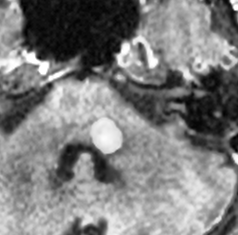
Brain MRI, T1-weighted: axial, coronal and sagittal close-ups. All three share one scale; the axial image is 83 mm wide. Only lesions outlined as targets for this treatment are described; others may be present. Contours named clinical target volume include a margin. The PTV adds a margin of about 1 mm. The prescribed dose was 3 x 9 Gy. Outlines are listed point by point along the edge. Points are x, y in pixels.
Axial: 11 mm across and 13 mm from front to back, outline 103,115 111,115 124,131 124,142 118,152 106,152 96,142 93,125.
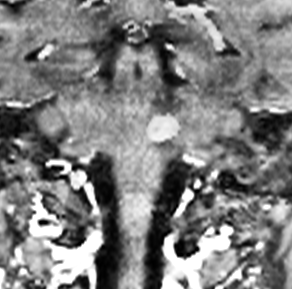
Coronal: 11 mm wide and 11 mm high, outline 159,114 164,116 171,114 181,126 181,132 174,142 159,145 149,138 152,120.
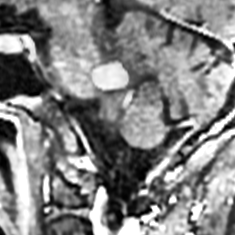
Sagittal: 13 mm from front to back and 11 mm high, outline 109,62 117,62 124,71 127,77 127,87 109,94 101,94 93,90 90,77.
The metastasis in the left posterior fossa measures 11 mm from side to side, 13 mm from front to back and 11 mm in height, with a volume of 0.72 mL. The target touches the contour of the brainstem.